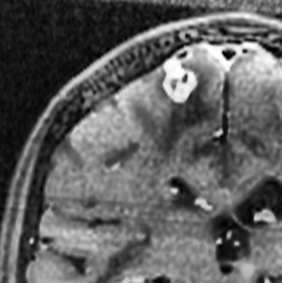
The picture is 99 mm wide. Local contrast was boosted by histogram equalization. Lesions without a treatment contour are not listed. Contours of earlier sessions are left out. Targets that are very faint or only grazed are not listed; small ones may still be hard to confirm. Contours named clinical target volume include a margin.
Findings: T1-weighted brain MRI for radiotherapy planning; coronal slice, close-up. There is a metastasis in the right frontal lobe, 16 x 12 mm. On the left, a metastasis of 4 mm.
Impression: 2 targets described on this slice.